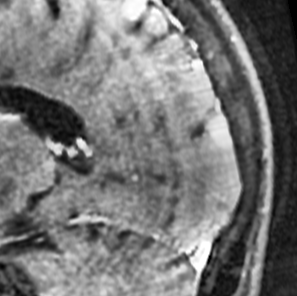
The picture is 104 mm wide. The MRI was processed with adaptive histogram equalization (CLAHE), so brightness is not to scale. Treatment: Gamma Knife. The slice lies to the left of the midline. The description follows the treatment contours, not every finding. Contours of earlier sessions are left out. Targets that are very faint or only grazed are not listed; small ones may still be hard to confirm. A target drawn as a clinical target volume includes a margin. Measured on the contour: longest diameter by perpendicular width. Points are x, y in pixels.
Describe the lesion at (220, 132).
A metastasis of 10 x 9 mm lies in the left occipital lobe.
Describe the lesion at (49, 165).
A metastasis in the left thalamus measures 4 mm.
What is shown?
T1-weighted brain MRI for radiotherapy planning, sagittal image, close-up.